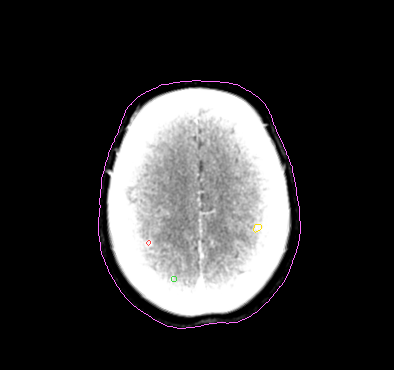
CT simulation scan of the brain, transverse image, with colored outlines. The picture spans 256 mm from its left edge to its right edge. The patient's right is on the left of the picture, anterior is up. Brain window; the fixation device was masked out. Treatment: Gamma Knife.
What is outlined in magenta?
The external contour of the head.
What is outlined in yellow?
The gross tumor volume (GTV) of a metastasis in the left frontal lobe.
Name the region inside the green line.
The gross tumor volume (GTV) of a metastasis in the right parietal lobe.
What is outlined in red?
The gross tumor volume (GTV) of a metastasis in the right frontal lobe.